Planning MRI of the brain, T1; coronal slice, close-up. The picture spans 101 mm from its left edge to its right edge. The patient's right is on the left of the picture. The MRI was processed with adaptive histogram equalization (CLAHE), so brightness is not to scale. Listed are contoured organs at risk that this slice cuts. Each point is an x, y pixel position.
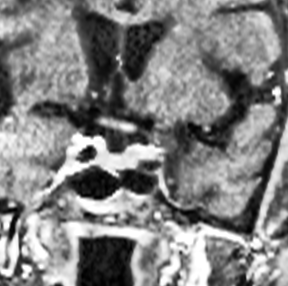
Position of the pituitary gland: (116, 157).